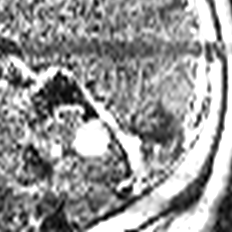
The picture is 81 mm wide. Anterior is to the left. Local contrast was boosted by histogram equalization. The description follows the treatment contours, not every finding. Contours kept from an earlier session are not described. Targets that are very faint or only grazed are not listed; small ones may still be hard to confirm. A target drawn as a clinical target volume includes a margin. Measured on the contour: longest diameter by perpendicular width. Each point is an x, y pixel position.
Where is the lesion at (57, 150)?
There is a metastasis, 6 mm.
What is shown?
T1-weighted MRI of the head, sagittal image, close-up.
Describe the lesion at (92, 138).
There is a metastasis, 15 mm.
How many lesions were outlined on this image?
Two.